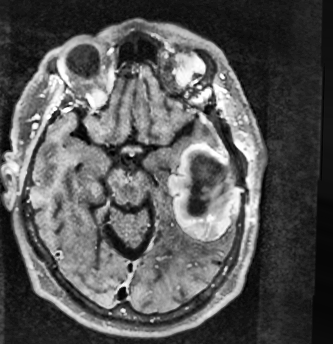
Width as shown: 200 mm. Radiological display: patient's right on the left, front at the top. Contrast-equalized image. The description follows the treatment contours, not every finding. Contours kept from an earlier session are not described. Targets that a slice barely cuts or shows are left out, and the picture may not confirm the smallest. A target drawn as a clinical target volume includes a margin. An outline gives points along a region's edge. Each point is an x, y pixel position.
Findings: T1-weighted brain MRI for radiotherapy planning; axial slice. A clinical target volume in the left temporal lobe, 60 x 47 mm: outline (195, 144) (212, 149) (219, 144) (228, 145) (242, 189) (240, 214) (219, 241) (202, 242) (188, 236) (172, 209) (169, 178) (180, 168) (181, 154).
Impression: Clinical target volume in the left temporal lobe.